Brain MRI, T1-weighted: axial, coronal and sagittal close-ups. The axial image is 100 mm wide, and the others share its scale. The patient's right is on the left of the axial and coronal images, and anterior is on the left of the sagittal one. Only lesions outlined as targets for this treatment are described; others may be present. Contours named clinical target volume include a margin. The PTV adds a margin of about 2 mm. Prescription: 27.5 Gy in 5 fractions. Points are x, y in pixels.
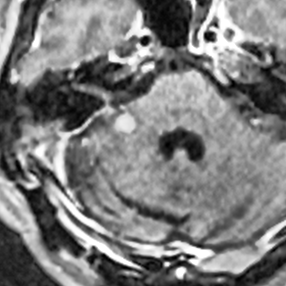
Axial: 6 mm across and 6 mm from front to back, (125, 123).
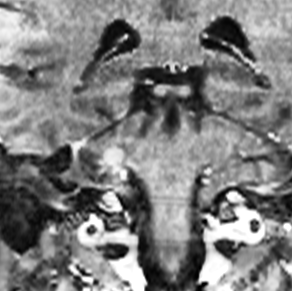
Coronal: 6 mm wide and 6 mm high, (112, 155).
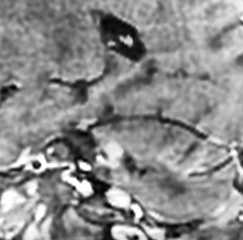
Sagittal: 6 mm from front to back and 7 mm high.
{"target": "metastasis in the right cerebellar hemisphere, 6 x 6 x 7 mm, 0.09 mL", "nearby organ at risk": "brainstem, 4 mm away"}